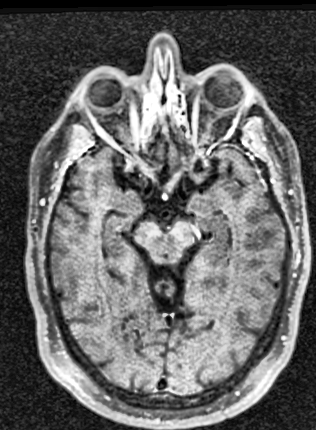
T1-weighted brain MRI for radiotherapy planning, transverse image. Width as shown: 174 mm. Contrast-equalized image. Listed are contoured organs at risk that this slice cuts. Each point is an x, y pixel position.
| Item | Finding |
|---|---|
| Optic chiasm | (170, 187) |
| Right optic nerve | (151, 172) |
| Left eye | (222, 89) |
| Right eye | (105, 88) |
| Left optic nerve | (185, 167) |
| Brainstem | (164, 249) |